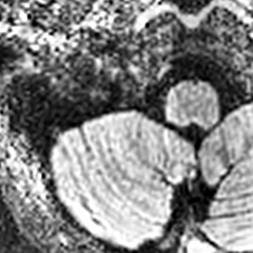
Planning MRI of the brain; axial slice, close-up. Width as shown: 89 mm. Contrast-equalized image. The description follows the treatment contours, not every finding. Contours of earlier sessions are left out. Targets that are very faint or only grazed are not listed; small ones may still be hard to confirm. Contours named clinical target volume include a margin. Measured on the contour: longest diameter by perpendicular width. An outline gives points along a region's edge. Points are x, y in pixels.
Findings: There is a metastasis in the right cerebellar hemisphere, 4 mm, at outline 118,142 125,146 125,154 114,152. Position of the brainstem: outline 186,81 207,81 218,88 224,127 206,133 196,121 192,121 188,130 166,124 168,92.
Impression: Metastasis in the right cerebellar hemisphere.